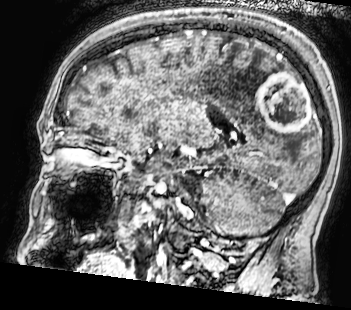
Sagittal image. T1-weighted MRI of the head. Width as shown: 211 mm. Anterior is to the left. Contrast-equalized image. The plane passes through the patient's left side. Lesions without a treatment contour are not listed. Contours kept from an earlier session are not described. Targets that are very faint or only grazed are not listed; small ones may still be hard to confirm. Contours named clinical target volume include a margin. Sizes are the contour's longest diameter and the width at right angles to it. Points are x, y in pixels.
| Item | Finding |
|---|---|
| Target | metastasis in the left parietal lobe, 38 x 32 mm, (284, 103) |